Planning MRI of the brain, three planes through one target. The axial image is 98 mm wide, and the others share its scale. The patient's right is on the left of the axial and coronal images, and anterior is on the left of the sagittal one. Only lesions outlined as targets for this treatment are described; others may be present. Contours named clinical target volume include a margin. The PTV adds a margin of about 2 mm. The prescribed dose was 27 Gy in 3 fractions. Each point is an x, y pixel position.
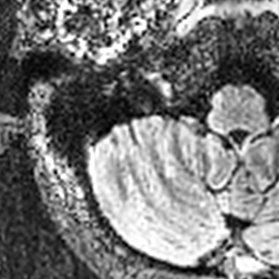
Axial: 4 mm across and 4 mm from front to back, (172, 174).
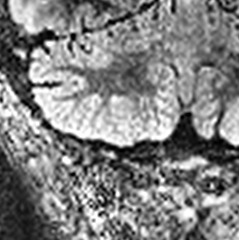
Coronal: 4 mm wide and 4 mm high, (118, 101).
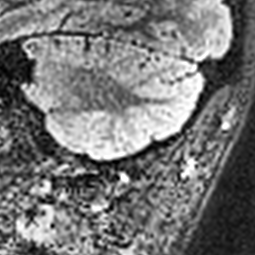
Sagittal: 5 mm from front to back and 5 mm high.
Findings: The metastasis in the right cerebellar hemisphere measures 4 mm from side to side, 5 mm from front to back and 5 mm in height, with a volume of 0.04 mL.